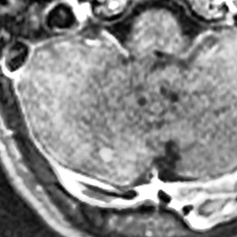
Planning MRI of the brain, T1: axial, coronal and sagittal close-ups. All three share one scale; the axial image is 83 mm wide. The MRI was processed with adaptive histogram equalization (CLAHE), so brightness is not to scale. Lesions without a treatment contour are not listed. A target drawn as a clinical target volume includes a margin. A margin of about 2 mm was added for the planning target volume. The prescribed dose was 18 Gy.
Axial: 5 mm across and 5 mm from front to back.
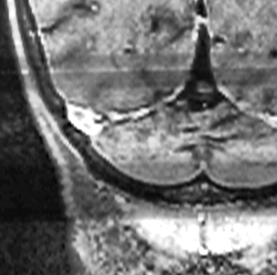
Coronal: 4 mm wide and 3 mm high.
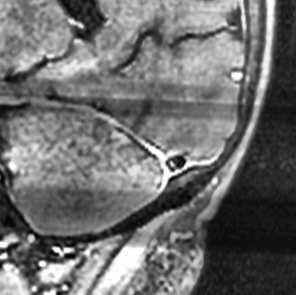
Sagittal: 5 mm from front to back and 3 mm high.
{"target": "metastasis in the right cerebellar hemisphere, 5 x 5 x 3 mm, 0.03 mL"}